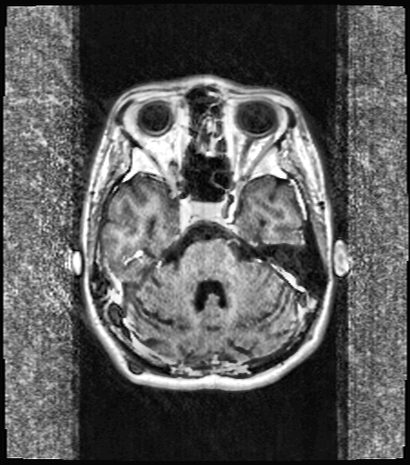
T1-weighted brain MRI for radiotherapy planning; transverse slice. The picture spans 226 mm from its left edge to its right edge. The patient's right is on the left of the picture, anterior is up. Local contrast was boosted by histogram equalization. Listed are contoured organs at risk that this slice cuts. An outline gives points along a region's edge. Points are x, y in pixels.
Findings: The right eye is at outline 152,97 169,103 177,115 171,134 160,141 142,137 133,125 138,106. The left optic nerve is at outline 239,164 243,165 243,177 238,176. Position of the brainstem: outline 213,239 231,247 238,258 238,271 227,280 192,283 179,269 179,260 192,242. Position of the left eye: outline 253,95 271,99 282,114 280,131 271,141 258,145 241,139 232,123 236,106.